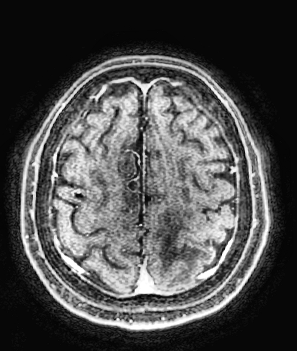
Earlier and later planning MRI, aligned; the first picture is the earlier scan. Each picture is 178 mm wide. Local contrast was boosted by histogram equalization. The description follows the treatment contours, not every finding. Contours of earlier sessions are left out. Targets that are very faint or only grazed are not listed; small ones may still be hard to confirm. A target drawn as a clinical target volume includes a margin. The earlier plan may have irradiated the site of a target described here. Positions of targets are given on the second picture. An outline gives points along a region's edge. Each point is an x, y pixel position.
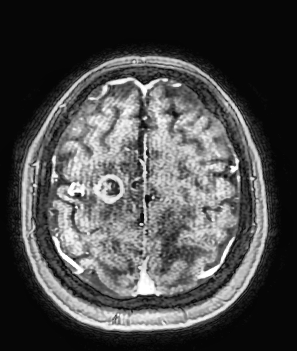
Findings: New target on the later scan: a metastasis in the right frontal lobe, 10 mm, position outline (76, 182) (83, 184) (84, 187) (83, 196) (78, 198) (72, 197) (68, 192) (71, 184). The earlier plan had no target at this site. New target on the later scan: a metastasis in the right frontal lobe, 18 mm, position outline (104, 175) (116, 175) (123, 182) (123, 196) (114, 203) (105, 203) (94, 191) (99, 179). The earlier plan had no target at this site.